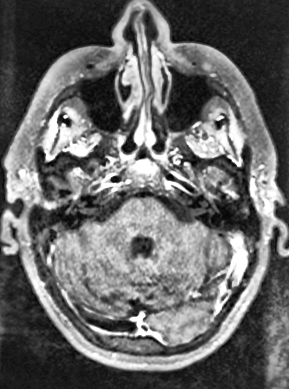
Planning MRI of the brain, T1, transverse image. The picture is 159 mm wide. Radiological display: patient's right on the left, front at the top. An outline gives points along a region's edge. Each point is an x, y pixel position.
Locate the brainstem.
outline (129, 198) (163, 200) (171, 214) (169, 227) (161, 235) (123, 237) (117, 229) (117, 212)